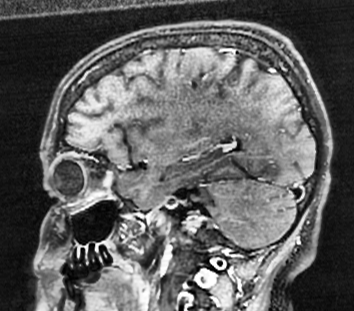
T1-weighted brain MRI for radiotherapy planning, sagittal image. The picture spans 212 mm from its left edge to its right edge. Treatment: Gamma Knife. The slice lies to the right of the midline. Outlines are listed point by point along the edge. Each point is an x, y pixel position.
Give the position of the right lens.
outline 52,176 56,176 60,182 60,187 55,189 52,184
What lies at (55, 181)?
The right lens.
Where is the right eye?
outline 63,159 79,161 89,174 89,187 76,202 57,202 44,188 48,166